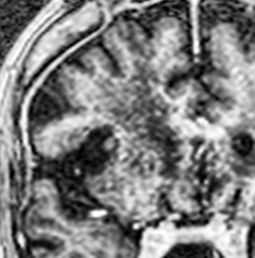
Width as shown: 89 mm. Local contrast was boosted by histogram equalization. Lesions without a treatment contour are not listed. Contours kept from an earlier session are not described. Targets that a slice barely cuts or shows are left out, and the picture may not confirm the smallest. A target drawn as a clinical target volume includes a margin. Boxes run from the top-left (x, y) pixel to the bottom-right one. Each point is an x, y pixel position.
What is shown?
Coronal image, close-up. Planning MRI of the brain, T1.
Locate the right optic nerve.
box (167, 209) to (176, 215)
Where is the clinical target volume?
A clinical target volume on the right, 52 x 42 mm: box (86, 54) to (186, 192).